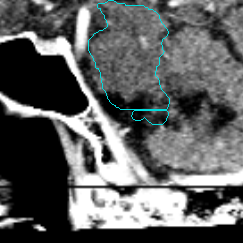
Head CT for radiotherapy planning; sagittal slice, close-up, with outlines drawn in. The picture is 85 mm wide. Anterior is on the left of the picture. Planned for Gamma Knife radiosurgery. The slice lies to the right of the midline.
- Cyan: the brainstem.